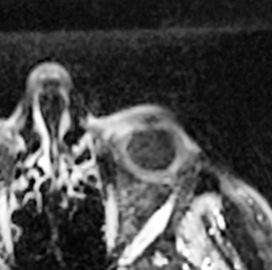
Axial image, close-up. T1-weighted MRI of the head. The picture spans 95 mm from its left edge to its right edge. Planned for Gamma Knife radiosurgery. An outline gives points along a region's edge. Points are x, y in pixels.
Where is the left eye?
outline 141,109 164,111 185,133 183,162 160,181 133,178 115,157 118,127